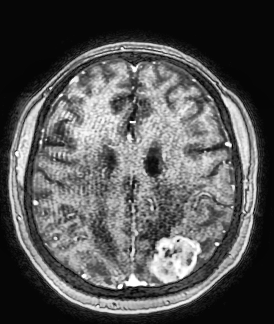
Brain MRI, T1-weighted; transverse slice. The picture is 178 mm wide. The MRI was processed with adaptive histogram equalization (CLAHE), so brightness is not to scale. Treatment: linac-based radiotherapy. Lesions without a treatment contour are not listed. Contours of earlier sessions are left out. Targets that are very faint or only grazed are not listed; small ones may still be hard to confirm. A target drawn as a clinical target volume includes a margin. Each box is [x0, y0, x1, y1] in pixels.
- A metastasis in the left parietal lobe measures 37 x 29 mm; position: box [150, 237, 201, 283].